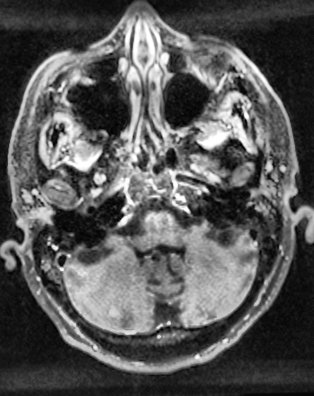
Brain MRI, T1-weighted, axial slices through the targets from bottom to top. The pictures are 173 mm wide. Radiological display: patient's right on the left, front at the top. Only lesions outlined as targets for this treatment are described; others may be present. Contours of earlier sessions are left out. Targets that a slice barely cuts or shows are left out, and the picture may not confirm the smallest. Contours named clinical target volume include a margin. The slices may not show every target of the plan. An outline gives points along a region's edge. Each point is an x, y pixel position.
A metastasis of 6 x 4 mm lies in the right cerebellar hemisphere.
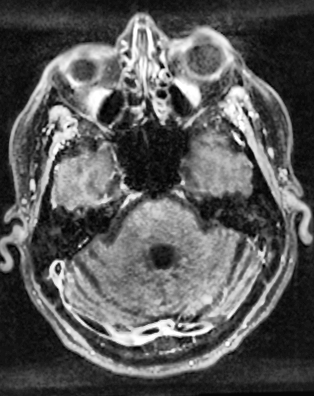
A metastasis in the left cerebellar hemisphere, 6 x 4 mm: outline 203,296 212,297 211,303 203,302 201,300.
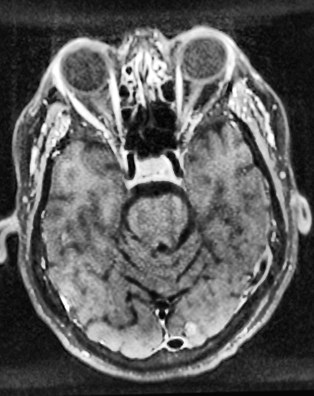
A metastasis on the left measures 9 x 8 mm.
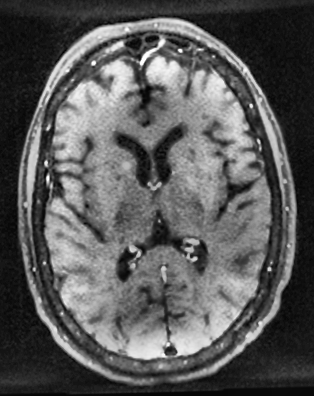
A metastasis of 4 mm lies in the right deep gray matter region.
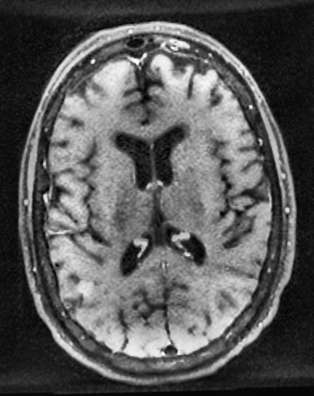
A metastasis in the right temporoparietal region measures 10 x 9 mm; position: outline 82,281 94,282 90,295 85,297 77,289.
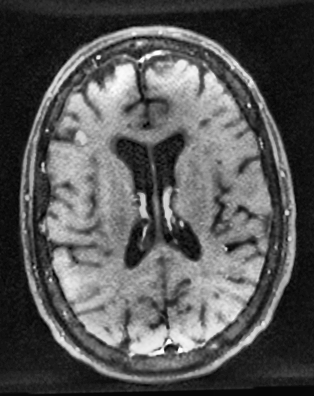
A metastasis of 9 mm lies in the right frontal lobe.
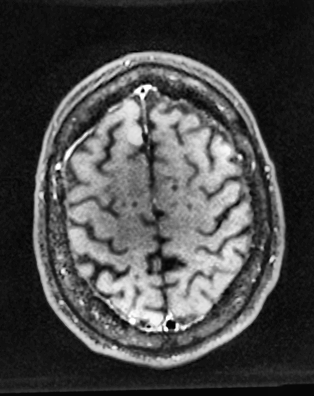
A metastasis in the right frontal lobe, 13 x 9 mm: outline 134,124 140,124 142,129 142,137 144,144 141,146 132,144 127,138 131,126.
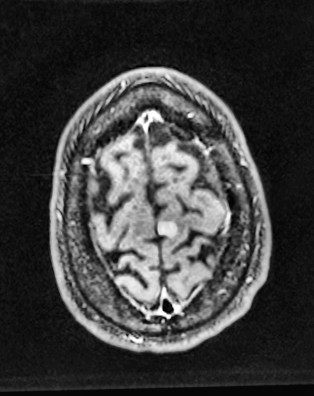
There is a metastasis in the left frontoparietal region, 12 x 10 mm, at outline 160,222 173,222 179,228 178,234 174,238 167,236 160,237 158,234 158,224.
- Largest target on these slices: metastasis in the left frontoparietal region, 0.80 mL.